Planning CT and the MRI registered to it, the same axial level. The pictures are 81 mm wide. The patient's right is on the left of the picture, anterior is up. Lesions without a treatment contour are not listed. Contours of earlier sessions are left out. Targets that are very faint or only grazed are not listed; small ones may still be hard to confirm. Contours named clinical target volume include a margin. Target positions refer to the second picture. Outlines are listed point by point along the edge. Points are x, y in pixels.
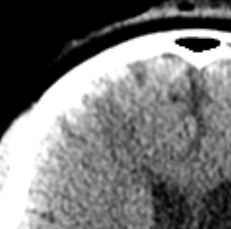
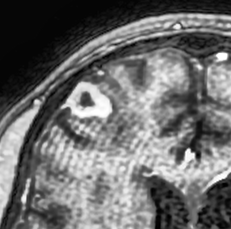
{"target": "metastasis in the right frontal lobe, 16 x 13 mm, outline (81, 81) (96, 85) (107, 97) (111, 104) (111, 112) (108, 115) (82, 117) (68, 111) (66, 99)"}